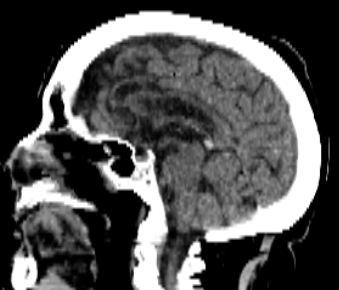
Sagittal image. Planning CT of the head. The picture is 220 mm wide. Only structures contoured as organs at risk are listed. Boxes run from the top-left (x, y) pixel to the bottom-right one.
Findings: The brainstem is at box (164, 140) to (205, 224).